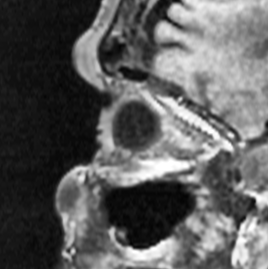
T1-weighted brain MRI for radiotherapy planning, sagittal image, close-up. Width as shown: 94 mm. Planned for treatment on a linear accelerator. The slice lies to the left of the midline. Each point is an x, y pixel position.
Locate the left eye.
(130, 130)